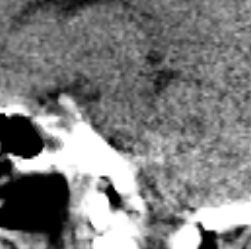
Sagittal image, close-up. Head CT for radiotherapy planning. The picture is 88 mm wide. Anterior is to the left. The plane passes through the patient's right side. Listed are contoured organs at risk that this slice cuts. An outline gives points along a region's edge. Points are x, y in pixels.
Findings: The brainstem is at outline (109, 58) (140, 58) (151, 68) (157, 123) (173, 150) (162, 172) (147, 155) (127, 157) (102, 136) (96, 98) (79, 70). Position of the right optic nerve: outline (31, 102) (36, 104) (36, 108) (34, 108) (31, 111) (21, 110) (21, 105) (28, 105).